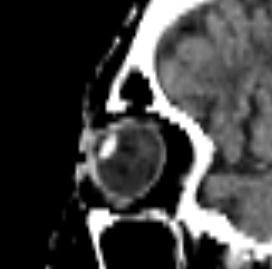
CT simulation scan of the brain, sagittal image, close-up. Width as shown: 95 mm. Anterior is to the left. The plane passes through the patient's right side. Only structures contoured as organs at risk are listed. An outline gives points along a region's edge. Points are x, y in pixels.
Findings: The right eye is at outline 118,117 154,117 166,147 159,180 137,204 103,203 89,178 86,153. Right lens: outline 109,134 118,135 120,141 110,161 102,164 99,161 99,148.